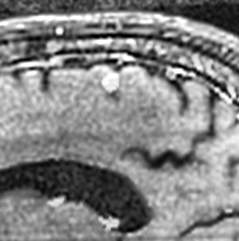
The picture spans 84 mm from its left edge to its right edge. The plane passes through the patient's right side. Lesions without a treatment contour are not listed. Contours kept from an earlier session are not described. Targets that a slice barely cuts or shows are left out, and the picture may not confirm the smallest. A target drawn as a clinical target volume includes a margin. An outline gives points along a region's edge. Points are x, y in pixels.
- Sagittal image, close-up. Brain MRI, T1-weighted.
- A metastasis in the right superior frontal lobe, 8 x 7 mm: outline 110,73 117,73 121,79 120,87 114,94 108,94 102,83.